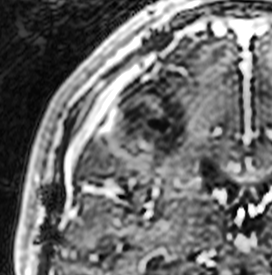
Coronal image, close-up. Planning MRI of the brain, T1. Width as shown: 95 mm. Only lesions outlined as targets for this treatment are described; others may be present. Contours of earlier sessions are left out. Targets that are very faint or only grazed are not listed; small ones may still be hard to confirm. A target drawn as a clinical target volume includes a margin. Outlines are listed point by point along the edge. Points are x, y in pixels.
There is a tumor in the right frontoparietal region, 49 x 36 mm, at outline 154,72 193,78 189,146 158,181 115,187 80,159 93,145 100,106 120,83.